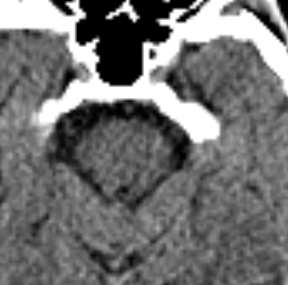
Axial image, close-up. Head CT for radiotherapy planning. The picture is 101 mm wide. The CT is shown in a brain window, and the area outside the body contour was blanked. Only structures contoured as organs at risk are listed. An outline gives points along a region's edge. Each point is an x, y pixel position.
Brainstem: outline (111, 119) (146, 123) (173, 150) (170, 168) (139, 197) (131, 187) (106, 196) (99, 179) (76, 159) (76, 147).